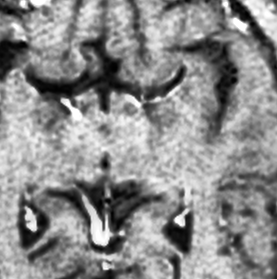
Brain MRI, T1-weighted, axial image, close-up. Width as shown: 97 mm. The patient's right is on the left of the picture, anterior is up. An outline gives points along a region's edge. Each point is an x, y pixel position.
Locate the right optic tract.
outline (82, 91) (87, 91) (91, 97) (83, 103) (77, 103) (75, 96)
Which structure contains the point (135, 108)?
The left optic tract.
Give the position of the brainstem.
outline (83, 112) (103, 132) (124, 116) (139, 116) (173, 143) (175, 158) (166, 169) (122, 189) (112, 189) (106, 179) (87, 187) (39, 160) (39, 144) (50, 128)